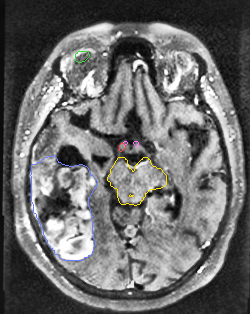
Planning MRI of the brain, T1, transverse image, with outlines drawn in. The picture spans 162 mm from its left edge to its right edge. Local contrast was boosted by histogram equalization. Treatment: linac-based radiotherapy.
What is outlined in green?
The right eye.
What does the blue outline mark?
The target contour of a resection cavity in the right temporal region.
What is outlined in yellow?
The brainstem.
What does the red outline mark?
The right optic tract.
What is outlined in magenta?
The optic chiasm.